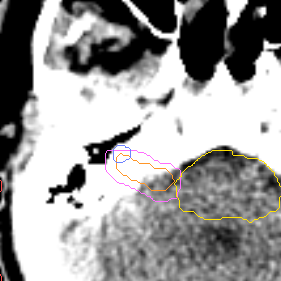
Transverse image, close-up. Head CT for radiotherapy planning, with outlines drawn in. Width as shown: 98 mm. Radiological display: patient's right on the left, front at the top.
- Orange: the gross tumor volume (GTV) of a lesion in the right internal auditory canal.
- Magenta: the planning target volume (PTV).
- Red: the external contour of the head.
- Yellow: the brainstem.
- Blue: the right cochlea.